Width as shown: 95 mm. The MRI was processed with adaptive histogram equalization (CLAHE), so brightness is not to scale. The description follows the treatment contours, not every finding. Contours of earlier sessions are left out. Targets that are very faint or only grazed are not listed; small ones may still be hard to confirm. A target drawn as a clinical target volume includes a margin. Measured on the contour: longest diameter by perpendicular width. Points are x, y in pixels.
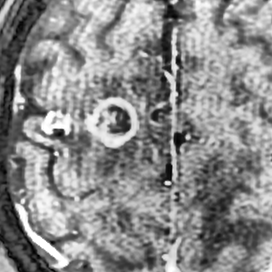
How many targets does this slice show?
Two.
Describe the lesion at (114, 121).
A metastasis of 18 mm lies in the right frontal lobe.
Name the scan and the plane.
Planning MRI of the brain, T1; axial slice, close-up.
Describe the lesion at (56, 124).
In the right frontal lobe, a metastasis of 10 mm.